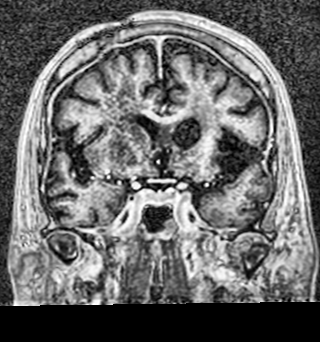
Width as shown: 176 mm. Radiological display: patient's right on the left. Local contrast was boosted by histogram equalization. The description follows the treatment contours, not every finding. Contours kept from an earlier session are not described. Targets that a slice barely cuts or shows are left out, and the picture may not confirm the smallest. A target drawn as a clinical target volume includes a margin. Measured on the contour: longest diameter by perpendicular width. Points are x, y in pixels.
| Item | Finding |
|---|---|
| Study | T1-weighted MRI of the head; coronal slice |
| Target | clinical target volume on the right, 53 x 44 mm, (125, 143) |